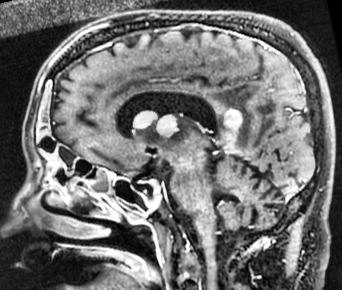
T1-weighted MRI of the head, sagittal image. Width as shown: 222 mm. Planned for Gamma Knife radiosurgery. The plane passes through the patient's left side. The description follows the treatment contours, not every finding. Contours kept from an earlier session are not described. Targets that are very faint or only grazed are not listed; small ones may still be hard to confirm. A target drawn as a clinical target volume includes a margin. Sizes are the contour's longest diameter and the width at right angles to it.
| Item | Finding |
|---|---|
| Target 1 | tumor in or next to the ventricles, 18 x 11 mm |
| Target 2 | tumor in or next to the ventricles, 16 mm |
| Target 3 | tumor in or next to the ventricles, 14 mm |